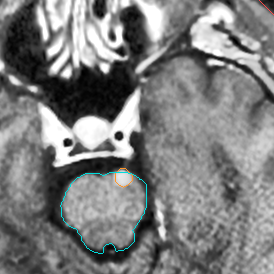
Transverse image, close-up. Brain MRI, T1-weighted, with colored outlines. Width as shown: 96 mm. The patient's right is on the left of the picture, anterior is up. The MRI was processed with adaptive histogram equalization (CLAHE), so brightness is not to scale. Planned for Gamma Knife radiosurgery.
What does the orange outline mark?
The gross tumor volume (GTV) of a metastasis in the brainstem.
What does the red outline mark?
The external contour of the head.
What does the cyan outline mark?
The brainstem.